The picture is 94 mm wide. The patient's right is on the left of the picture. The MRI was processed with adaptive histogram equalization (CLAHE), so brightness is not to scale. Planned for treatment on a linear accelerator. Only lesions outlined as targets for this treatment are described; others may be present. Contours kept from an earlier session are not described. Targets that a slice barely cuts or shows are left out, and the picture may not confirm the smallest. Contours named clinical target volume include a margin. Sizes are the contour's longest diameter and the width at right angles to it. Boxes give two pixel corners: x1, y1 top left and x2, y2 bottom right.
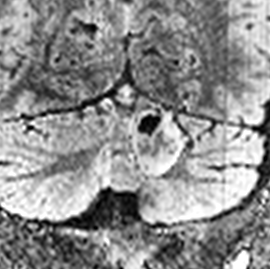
- Planning MRI of the brain; coronal slice, close-up.
- There is a surgical cavity in the left posterior fossa, 29 x 22 mm, at box x1=129 y1=102 x2=190 y2=176.